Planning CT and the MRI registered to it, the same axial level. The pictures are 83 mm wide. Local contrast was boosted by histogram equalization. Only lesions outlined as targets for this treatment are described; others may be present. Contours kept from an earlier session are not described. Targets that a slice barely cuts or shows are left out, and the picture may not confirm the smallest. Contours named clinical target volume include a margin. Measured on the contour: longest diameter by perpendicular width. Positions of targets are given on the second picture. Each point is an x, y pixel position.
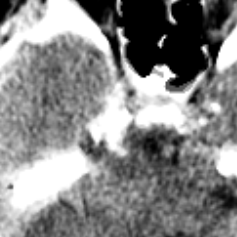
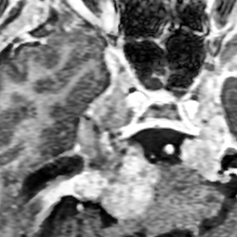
{"target": "tumor on the right, 56 x 36 mm, (115, 174)"}